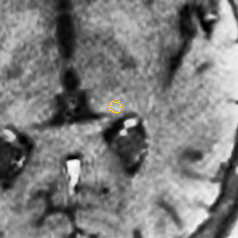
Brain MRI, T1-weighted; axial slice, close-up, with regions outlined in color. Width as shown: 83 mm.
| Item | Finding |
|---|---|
| Orange | the prescription isodose surface of an earlier Gamma Knife session (18 Gy, 80% line) |
| Yellow | the contour of a metastasis in the left thalamus, treated in an earlier session |